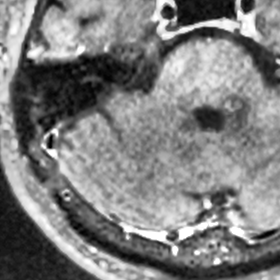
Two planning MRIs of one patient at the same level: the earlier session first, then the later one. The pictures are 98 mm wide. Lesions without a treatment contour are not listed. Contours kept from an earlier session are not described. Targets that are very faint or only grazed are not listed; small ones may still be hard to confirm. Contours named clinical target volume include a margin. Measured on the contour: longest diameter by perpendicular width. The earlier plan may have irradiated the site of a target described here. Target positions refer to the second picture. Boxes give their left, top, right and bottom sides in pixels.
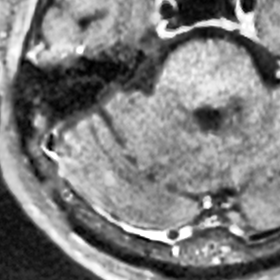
Findings: New target on the later scan: a metastasis in the right cerebellar hemisphere, 8 x 7 mm, position box left=104, top=166, right=122, bottom=187. The earlier plan had no target at this site.